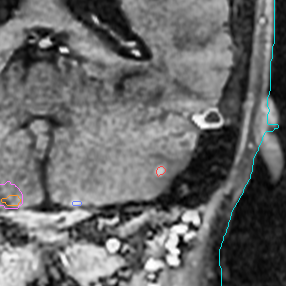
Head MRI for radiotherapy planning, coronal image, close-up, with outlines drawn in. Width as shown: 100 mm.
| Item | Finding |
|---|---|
| Red | the gross tumor volume (GTV) of a metastasis in the left cerebellar hemisphere |
| Magenta | the prescription isodose surface of an earlier Gamma Knife session (15 Gy, 51% line) |
| Blue | the gross tumor volume (GTV) of a metastasis in the cerebellum |
| Orange | the contour of a surgical cavity in the right posterior fossa, treated in an earlier session |
| Cyan | the external contour of the head |